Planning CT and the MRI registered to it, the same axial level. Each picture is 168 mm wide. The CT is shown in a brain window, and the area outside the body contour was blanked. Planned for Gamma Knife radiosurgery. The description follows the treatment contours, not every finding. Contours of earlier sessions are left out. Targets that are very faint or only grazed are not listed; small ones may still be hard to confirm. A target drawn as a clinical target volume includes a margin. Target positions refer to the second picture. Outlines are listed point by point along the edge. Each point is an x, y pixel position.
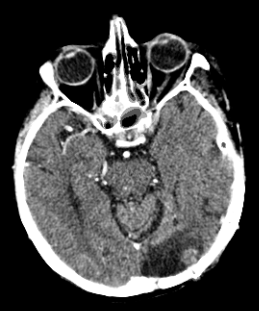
Right eye: outline 70,47 86,50 95,60 93,76 82,86 69,86 56,73 59,56.
Position of the left eye: outline 161,35 175,35 187,47 186,61 175,72 158,71 149,61 149,47.
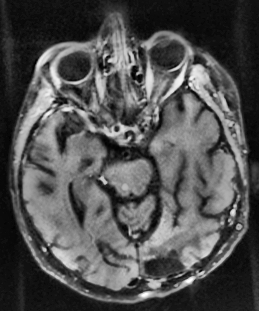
{"target": "metastasis in the brainstem, 4 mm, outline 124,184 128,186 128,190 123,190 122,189 122,186"}